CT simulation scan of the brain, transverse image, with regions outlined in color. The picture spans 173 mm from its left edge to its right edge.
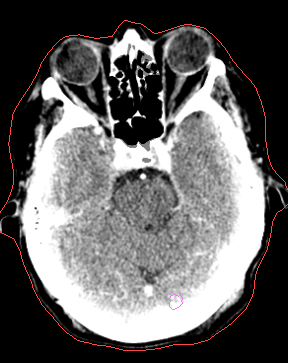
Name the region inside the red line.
The external contour of the head.
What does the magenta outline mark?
The gross tumor volume (GTV) of a metastasis on the left.